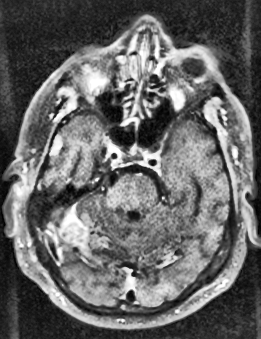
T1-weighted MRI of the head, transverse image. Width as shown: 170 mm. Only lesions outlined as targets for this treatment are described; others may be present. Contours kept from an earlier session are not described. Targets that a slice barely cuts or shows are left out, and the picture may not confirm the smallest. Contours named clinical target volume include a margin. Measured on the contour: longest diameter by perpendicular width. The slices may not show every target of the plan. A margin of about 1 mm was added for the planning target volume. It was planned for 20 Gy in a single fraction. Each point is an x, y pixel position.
A metastasis in the right temporal lobe, 14 x 7 mm: (57, 145).
Findings: The plan has a single target. The metastasis in the right temporal lobe measures 10 mm from side to side, 14 mm from front to back and 15 mm in height, with a volume of 0.67 mL.